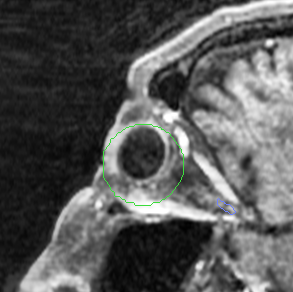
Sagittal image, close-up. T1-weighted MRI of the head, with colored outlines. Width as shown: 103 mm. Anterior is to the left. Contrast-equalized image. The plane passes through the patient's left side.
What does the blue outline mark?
The left optic nerve.
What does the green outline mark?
The left eye.